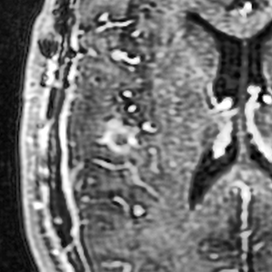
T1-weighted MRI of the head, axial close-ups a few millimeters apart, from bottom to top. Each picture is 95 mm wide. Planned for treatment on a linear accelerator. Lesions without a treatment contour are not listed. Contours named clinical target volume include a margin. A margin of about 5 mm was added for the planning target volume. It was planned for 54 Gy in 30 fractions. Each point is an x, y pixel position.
Axial: 30 mm across and 34 mm from front to back.
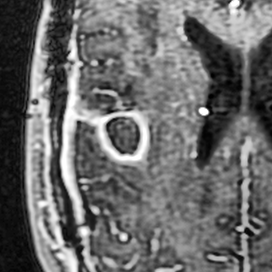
Axial: 38 mm across and 38 mm from front to back.
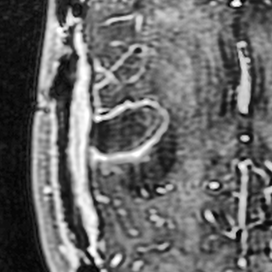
Axial: 36 mm across and 38 mm from front to back.
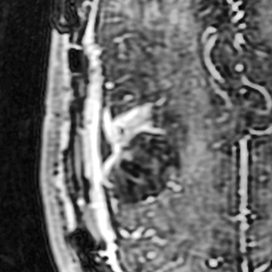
Axial: 35 mm across and 41 mm from front to back, (140, 143).
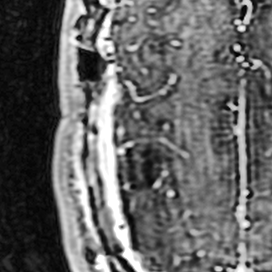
Axial: 25 mm across and 30 mm from front to back, (147, 156).
{"target": "tumor in the right frontoparietal region, 45 x 48 x 44 mm, 34.6 mL"}